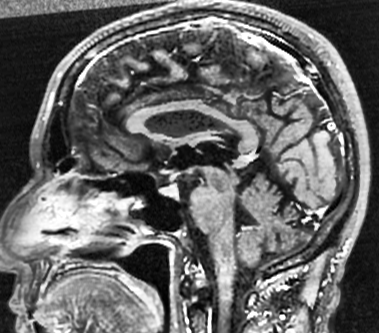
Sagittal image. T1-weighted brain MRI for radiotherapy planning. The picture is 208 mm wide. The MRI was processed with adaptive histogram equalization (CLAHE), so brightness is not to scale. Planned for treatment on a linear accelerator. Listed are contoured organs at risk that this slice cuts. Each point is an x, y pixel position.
The brainstem is at (210, 203). Position of the optic chiasm: (161, 171).